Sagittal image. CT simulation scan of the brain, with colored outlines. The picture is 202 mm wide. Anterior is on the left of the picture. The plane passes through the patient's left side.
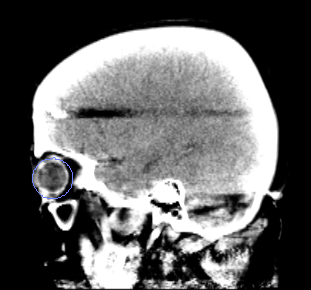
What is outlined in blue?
The left eye.